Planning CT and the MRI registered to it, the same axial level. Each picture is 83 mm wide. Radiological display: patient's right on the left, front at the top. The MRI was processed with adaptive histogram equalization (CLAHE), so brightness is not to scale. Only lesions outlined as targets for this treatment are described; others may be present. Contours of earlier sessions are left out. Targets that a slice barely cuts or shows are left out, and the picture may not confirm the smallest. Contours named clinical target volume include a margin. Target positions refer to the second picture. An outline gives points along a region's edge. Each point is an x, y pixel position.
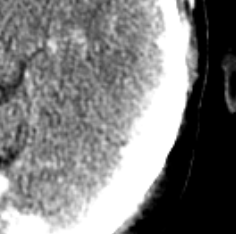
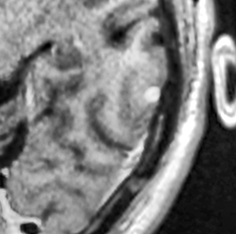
A metastasis in the left posterior temporal lobe, 6 mm: outline 151,86 158,87 162,95 155,102 144,99 144,91.